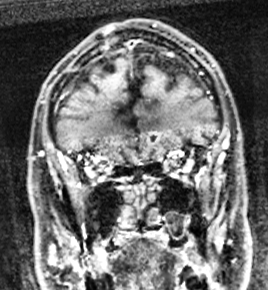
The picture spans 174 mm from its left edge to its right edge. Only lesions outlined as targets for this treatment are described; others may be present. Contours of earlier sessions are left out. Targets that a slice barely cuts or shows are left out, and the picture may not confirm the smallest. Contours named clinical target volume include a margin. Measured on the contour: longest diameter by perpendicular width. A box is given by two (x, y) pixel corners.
Findings: Brain MRI, T1-weighted; coronal slice. A metastasis in the left frontal lobe measures 13 x 9 mm; position: box (146, 129)-(163, 143). A metastasis in the left frontal lobe measures 4 mm; position: box (176, 135)-(182, 140).
Impression: 2 targets described on this slice.